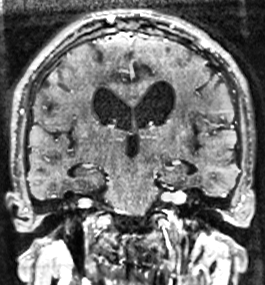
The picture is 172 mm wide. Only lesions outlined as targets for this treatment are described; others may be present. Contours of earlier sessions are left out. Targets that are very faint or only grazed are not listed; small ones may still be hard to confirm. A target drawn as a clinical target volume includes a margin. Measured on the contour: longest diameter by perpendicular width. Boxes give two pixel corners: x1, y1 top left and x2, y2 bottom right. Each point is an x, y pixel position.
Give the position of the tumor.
A tumor in the region of the left internal auditory canal and cerebellopontine angle measures 16 x 10 mm; position: box x1=161 y1=190 x2=186 y2=204.
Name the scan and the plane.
T1-weighted MRI of the head; coronal slice.